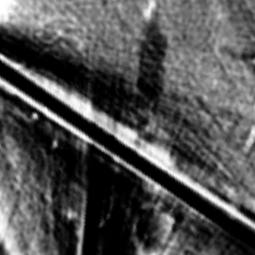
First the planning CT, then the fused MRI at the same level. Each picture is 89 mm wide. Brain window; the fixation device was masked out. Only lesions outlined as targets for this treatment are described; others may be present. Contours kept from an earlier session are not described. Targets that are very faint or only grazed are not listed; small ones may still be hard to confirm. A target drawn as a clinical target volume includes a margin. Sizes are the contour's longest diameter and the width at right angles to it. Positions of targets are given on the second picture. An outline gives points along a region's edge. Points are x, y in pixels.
Position of the brainstem: outline 170,160 190,161 202,174 173,188 162,198 128,197 105,177 108,171 135,169 146,177 149,165.
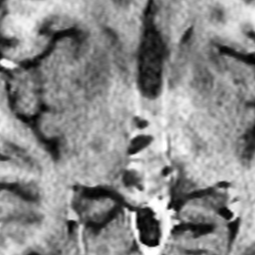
Findings: There is a tumor, 33 x 20 mm, at outline 132,109 160,116 172,159 172,186 139,205 123,200 113,185.